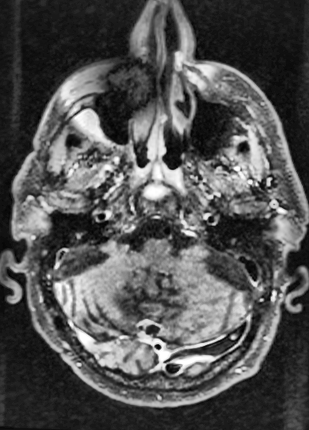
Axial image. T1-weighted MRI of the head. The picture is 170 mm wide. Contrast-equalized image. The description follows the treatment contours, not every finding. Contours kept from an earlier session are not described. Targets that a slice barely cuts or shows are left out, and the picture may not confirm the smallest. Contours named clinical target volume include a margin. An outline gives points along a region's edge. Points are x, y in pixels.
{"target": "metastasis in the cerebellum, 14 mm, outline 151,319 155,319 157,324 164,329 164,335 158,341 147,343 140,336 140,326"}